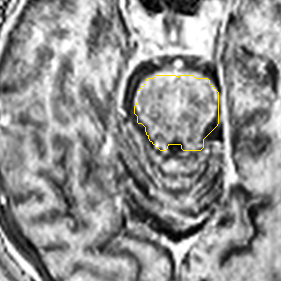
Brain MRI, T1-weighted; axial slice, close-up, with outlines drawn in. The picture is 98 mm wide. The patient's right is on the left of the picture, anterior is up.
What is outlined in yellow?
The brainstem.